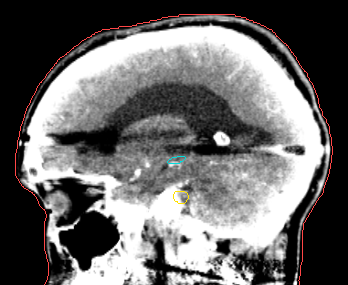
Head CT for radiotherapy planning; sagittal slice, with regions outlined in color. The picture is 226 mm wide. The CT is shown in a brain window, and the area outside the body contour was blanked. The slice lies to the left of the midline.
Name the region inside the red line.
The external contour of the head.
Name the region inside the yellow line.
The gross tumor volume (GTV) of a tumor in the region of the left internal auditory canal and cerebellopontine angle.
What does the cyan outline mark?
The brainstem.